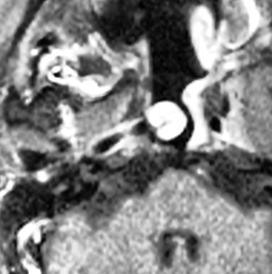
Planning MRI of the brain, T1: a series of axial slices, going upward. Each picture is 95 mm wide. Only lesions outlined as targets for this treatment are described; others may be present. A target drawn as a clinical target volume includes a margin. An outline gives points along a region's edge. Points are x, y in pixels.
Axial: 16 mm across and 13 mm from front to back.
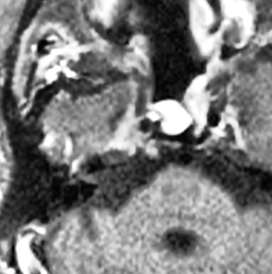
Axial: 19 mm across and 13 mm from front to back, outline (125, 121) (135, 123) (151, 137) (160, 141) (164, 145) (162, 153) (157, 158) (146, 155) (125, 155) (112, 148) (112, 141) (121, 123).
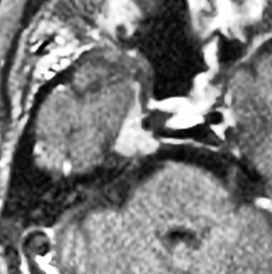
Axial: 16 mm across and 17 mm from front to back, outline (136, 109) (141, 123) (160, 141) (159, 151) (145, 159) (125, 157) (114, 148) (121, 128).
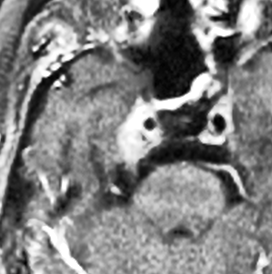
Axial: 16 mm across and 19 mm from front to back.
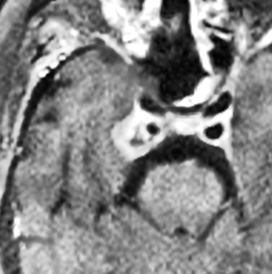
Axial: 15 mm across and 18 mm from front to back, outline (137, 107) (151, 114) (148, 130) (159, 143) (148, 153) (131, 159) (116, 141) (116, 126).
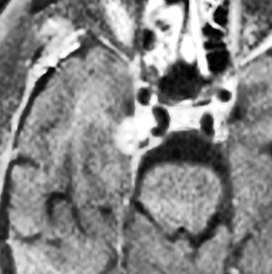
Axial: 15 mm across and 21 mm from front to back, outline (152, 94) (156, 94) (153, 132) (159, 142) (142, 155) (126, 153) (116, 141) (117, 129) (133, 115) (137, 105) (146, 105).
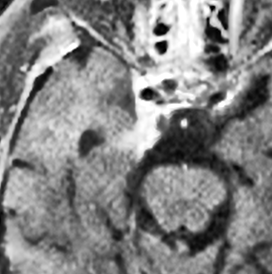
Axial: 13 mm across and 19 mm from front to back, outline (137, 98) (152, 99) (160, 107) (157, 142) (142, 153) (137, 153) (123, 141) (124, 133) (135, 120).
Findings: The tumor at the right skull base measures 20 mm from side to side, 23 mm from front to back and 26 mm in height, with a volume of 3.5 mL. It lies 2 mm from the right optic nerve.